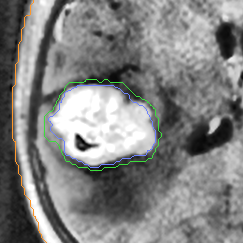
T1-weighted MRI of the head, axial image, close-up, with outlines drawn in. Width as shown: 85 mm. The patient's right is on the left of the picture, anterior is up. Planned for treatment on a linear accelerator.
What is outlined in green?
The planning target volume (PTV).
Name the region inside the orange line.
The external contour of the head.
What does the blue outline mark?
The gross tumor volume (GTV) of a metastasis on the right.